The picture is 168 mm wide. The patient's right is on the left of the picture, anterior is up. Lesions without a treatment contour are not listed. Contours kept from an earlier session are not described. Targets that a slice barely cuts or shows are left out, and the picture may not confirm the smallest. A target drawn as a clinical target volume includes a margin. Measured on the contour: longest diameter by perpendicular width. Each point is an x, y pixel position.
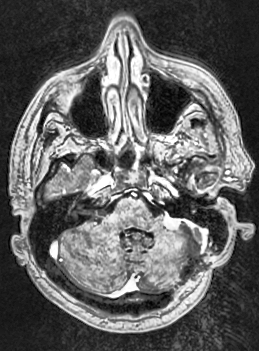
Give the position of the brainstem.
(129, 212)
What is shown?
Brain MRI, T1-weighted, transverse image.
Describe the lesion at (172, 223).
A metastasis in the left cerebellar hemisphere measures 13 x 11 mm.